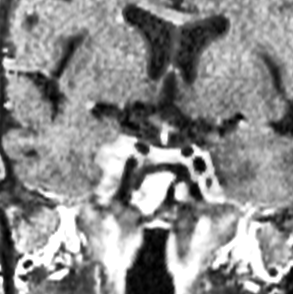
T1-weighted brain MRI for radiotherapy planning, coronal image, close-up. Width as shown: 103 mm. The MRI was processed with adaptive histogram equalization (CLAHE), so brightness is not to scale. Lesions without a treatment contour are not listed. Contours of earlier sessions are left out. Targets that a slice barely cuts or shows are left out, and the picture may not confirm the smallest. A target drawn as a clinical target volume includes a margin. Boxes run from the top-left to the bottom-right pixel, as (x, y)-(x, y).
Findings: A tumor at the right skull base measures 23 x 12 mm; position: box (98, 136)-(137, 195).
Impression: Tumor at the right skull base.